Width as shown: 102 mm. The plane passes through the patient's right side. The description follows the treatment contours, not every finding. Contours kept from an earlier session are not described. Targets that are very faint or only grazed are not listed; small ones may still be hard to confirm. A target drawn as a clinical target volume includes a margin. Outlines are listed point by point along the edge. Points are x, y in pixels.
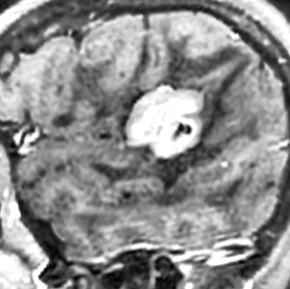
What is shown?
T1-weighted brain MRI for radiotherapy planning, sagittal image, close-up.
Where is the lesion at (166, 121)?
On the right, a metastasis of 30 x 24 mm.